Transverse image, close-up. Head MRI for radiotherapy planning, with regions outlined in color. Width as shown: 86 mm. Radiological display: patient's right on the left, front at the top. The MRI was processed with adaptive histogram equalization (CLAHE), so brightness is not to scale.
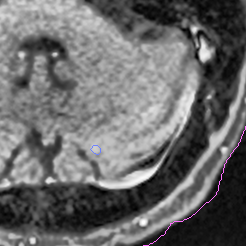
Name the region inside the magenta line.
The external contour of the head.
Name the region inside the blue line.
The gross tumor volume (GTV) of a metastasis in the left cerebellar hemisphere.